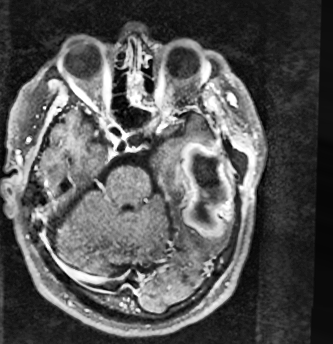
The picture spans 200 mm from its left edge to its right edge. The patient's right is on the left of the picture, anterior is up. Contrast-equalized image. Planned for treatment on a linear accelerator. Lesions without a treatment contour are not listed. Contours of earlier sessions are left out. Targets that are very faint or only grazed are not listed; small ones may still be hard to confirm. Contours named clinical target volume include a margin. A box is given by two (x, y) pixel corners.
Brain MRI, T1-weighted, transverse image. A clinical target volume in the left temporal lobe, 62 x 40 mm: box (175, 140)-(240, 241). Left eye: box (164, 41)-(201, 80). The right lens is at box (77, 44)-(90, 49). The brainstem is at box (106, 166)-(154, 205).